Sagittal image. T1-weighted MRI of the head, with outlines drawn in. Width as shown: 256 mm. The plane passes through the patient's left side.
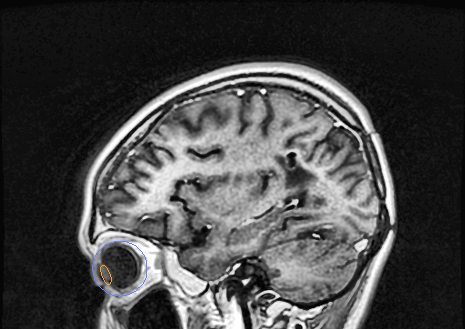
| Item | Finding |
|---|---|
| Blue | the left eye |
| Orange | the left lens |